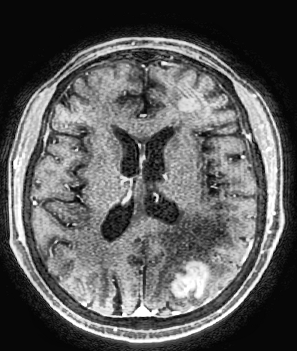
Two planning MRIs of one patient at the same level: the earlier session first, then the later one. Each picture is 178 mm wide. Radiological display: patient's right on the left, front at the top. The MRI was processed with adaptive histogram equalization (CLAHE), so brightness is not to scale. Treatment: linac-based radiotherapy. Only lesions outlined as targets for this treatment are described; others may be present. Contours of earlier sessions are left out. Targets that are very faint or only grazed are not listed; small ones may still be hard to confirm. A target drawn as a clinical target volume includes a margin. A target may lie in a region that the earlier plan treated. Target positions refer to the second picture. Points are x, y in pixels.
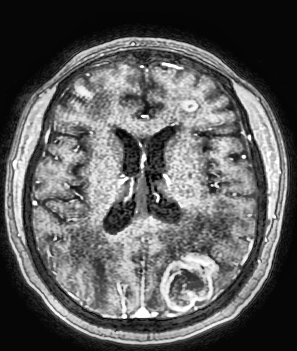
- Target on the later scan only: a metastasis in the left parietal lobe, 38 x 31 mm, position (188, 281).
- Target on the later scan only: a metastasis in the left frontal lobe, 10 x 8 mm, position (189, 105).